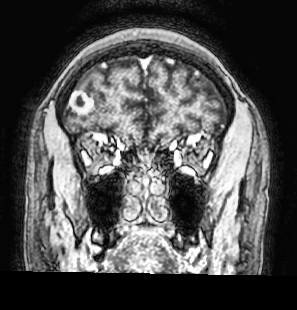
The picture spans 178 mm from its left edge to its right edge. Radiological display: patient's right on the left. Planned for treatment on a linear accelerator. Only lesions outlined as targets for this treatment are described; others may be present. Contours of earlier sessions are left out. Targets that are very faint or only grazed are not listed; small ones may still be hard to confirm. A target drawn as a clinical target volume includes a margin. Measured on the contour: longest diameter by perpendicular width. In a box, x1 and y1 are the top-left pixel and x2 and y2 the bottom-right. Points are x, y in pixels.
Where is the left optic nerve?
box x1=189 y1=151 x2=195 y2=158
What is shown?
T1-weighted brain MRI for radiotherapy planning, coronal image.
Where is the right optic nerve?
box x1=101 y1=149 x2=106 y2=155
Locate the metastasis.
A metastasis in the right frontal lobe, 16 mm: box x1=68 y1=91 x2=93 y2=115.